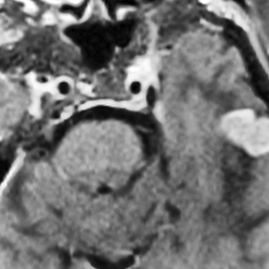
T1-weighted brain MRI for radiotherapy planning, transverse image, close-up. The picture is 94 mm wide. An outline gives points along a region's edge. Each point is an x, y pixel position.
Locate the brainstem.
outline 80,126 138,131 152,166 124,187 106,183 83,192 52,161 63,135